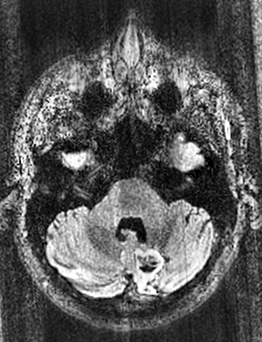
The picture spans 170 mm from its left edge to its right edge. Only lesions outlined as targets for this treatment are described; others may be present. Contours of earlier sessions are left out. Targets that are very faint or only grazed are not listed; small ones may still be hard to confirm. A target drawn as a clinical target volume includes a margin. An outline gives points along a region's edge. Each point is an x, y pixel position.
Head MRI for radiotherapy planning, transverse image. A resection cavity in the left posterior fossa, 35 x 26 mm: outline (139, 250) (156, 250) (166, 255) (165, 268) (156, 277) (156, 284) (165, 293) (162, 299) (141, 296) (138, 288) (141, 276) (136, 268). Brainstem: outline (135, 180) (146, 182) (155, 193) (158, 201) (155, 216) (150, 220) (136, 217) (113, 220) (108, 211) (109, 191) (118, 182).